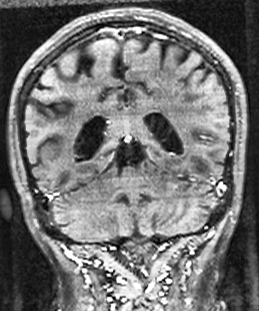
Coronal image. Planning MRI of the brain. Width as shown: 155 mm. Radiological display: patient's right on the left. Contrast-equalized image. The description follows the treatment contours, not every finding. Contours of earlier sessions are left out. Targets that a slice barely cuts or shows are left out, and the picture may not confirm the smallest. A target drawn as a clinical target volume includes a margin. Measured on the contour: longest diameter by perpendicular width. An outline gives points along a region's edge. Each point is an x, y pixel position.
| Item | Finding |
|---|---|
| Target | metastasis on the left, 3 mm, outline 191,180 196,180 196,182 192,183 |